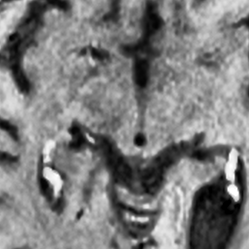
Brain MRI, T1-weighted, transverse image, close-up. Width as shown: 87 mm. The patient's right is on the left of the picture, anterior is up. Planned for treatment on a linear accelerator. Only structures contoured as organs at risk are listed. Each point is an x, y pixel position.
Findings: Brainstem: (138, 125).